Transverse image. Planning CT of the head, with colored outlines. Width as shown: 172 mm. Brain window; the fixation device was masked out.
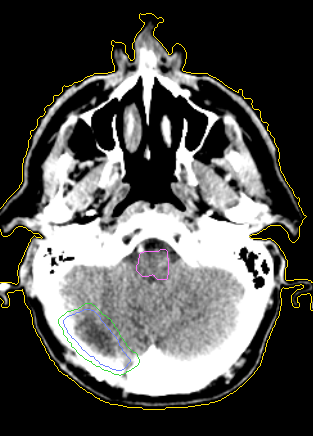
- Blue: the target contour of a resection cavity in the right cerebellar hemisphere.
- Green: the planning target volume (PTV).
- Magenta: the brainstem.
- Yellow: the external contour of the head.